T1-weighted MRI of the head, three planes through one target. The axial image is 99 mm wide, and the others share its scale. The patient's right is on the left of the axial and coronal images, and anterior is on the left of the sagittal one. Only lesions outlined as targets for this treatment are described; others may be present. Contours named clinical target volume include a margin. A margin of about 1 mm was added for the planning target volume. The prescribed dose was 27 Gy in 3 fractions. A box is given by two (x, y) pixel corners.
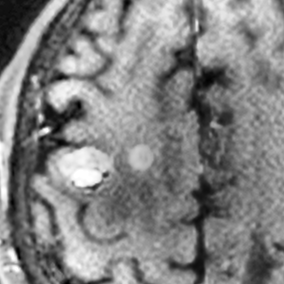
Axial: 9 mm across and 9 mm from front to back, box (129, 145)-(155, 171).
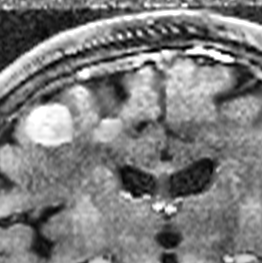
Coronal: 10 mm wide and 7 mm high, box (94, 122)-(122, 142).
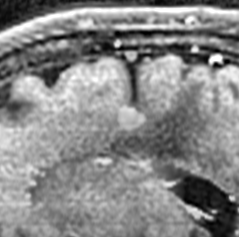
Sagittal: 9 mm from front to back and 7 mm high, box (120, 110)-(145, 131).
{"target": "metastasis in the right frontal lobe, 10 x 9 x 7 mm, 0.28 mL"}